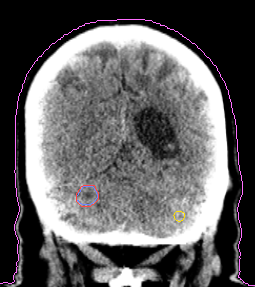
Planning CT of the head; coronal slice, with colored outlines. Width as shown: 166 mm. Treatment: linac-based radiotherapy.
- Blue: the gross tumor volume (GTV) of a metastasis in the right cerebellar hemisphere.
- Yellow: the planning target volume (PTV).
- Red: the planning target volume (PTV).
- Magenta: the external contour of the head.